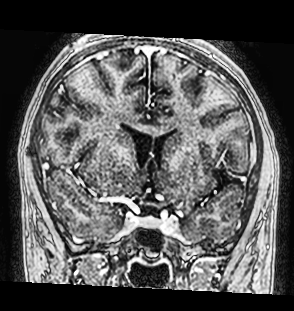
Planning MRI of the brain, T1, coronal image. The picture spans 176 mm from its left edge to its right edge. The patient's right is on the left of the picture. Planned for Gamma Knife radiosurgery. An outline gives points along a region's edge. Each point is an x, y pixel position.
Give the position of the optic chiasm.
outline 143,200 157,200 162,202 162,205 161,207 146,206 141,204